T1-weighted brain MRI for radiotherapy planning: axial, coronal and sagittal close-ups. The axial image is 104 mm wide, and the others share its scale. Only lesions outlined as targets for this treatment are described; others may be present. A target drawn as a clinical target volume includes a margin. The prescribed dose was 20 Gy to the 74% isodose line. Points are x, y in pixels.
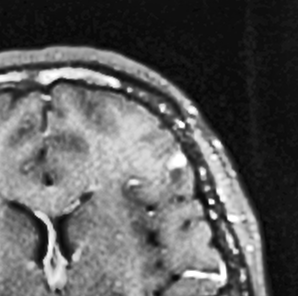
Axial: 7 mm across and 6 mm from front to back, (177, 160).
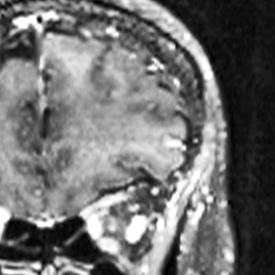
Coronal: 7 mm wide and 4 mm high, (168, 142).
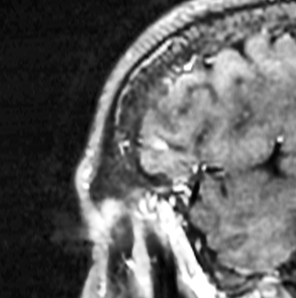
Sagittal: 6 mm from front to back and 4 mm high, (157, 144).
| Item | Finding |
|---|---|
| Target | metastasis in the left frontal lobe, 7 x 7 x 4 mm, 0.07 mL |